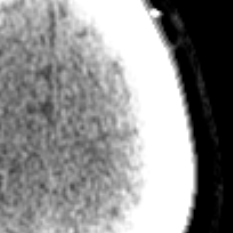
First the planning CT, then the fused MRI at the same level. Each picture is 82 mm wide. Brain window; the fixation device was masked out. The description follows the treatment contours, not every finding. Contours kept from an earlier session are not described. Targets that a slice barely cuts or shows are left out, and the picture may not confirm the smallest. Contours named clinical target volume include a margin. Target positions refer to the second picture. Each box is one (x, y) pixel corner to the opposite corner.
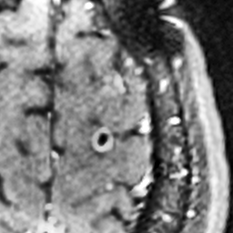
A metastasis in the left parietal lobe, 10 x 9 mm: box (91, 127) to (116, 155). There is a metastasis in the left frontal lobe, 10 x 8 mm, at box (102, 72) to (130, 95).